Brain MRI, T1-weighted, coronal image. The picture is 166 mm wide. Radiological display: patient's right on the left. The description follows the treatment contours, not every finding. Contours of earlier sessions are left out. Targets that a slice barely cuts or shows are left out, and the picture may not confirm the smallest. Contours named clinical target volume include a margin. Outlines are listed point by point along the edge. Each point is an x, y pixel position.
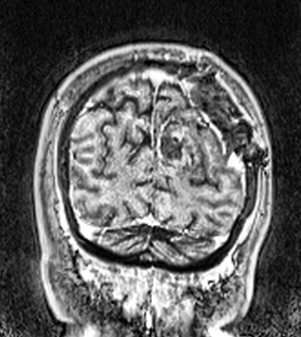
{"target": "clinical target volume around a surgical cavity in the left parieto-occipital region, 34 x 32 mm, outline 167,112 183,114 202,128 195,132 197,142 204,145 204,161 194,169 168,171 155,162 155,128"}